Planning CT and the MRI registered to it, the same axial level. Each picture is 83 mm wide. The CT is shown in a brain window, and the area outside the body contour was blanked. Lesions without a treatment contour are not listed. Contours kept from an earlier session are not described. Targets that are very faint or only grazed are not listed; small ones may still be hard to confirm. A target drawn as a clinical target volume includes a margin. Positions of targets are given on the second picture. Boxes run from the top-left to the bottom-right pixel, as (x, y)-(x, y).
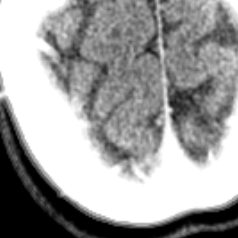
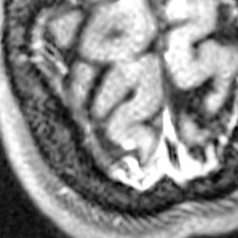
{"target": "metastasis in the right frontoparietal region, 4 mm, box (124, 139)-(135, 150)"}